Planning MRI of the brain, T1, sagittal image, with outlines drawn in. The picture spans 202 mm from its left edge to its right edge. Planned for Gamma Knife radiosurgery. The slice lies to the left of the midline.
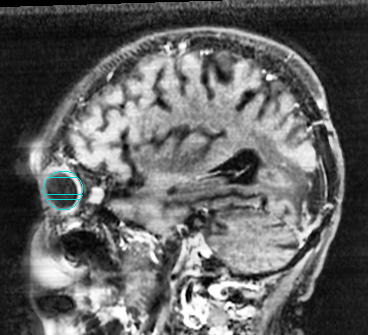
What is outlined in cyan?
The left eye.